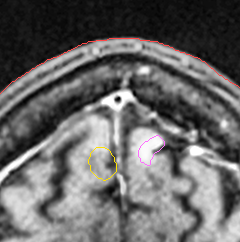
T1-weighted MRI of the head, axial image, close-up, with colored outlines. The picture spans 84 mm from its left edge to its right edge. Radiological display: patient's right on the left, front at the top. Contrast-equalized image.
- Magenta: the gross tumor volume (GTV) of a metastasis in the left superior frontal lobe.
- Yellow: the prescription isodose surface of an earlier Gamma Knife session (20 Gy, 50% line).
- Red: the external contour of the head.